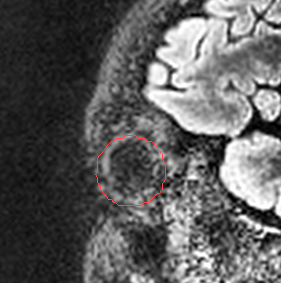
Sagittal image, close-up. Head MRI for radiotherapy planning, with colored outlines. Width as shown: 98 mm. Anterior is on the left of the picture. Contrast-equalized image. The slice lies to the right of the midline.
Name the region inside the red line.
The right eye.